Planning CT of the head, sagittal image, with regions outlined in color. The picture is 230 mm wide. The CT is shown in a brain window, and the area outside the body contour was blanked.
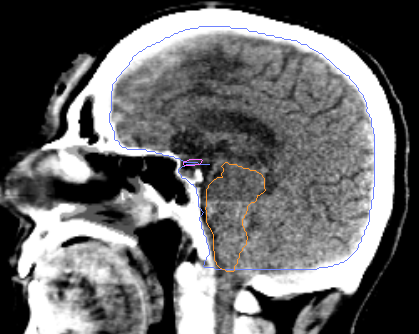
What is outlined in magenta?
The optic chiasm.
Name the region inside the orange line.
The brainstem.
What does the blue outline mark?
The brain.